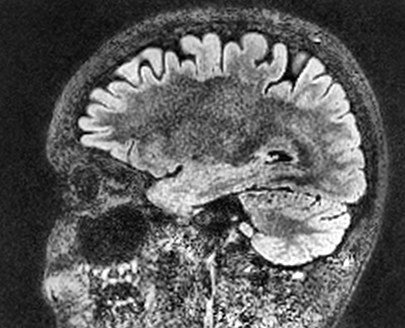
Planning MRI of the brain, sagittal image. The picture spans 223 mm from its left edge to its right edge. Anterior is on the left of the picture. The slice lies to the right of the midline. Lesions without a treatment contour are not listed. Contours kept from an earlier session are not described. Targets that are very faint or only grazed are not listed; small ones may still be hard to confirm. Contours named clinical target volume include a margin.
Findings: A metastasis in the right cerebellar hemisphere measures 4 mm.
Impression: Metastasis in the right cerebellar hemisphere.